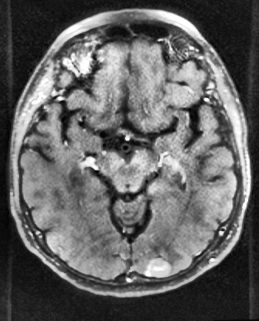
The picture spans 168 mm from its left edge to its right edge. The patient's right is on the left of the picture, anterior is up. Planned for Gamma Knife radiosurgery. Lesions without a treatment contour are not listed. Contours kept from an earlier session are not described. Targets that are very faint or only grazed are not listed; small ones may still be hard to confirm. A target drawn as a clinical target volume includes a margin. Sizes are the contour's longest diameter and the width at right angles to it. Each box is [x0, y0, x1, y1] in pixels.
T1-weighted brain MRI for radiotherapy planning; transverse slice. A metastasis in the left occipital lobe measures 17 x 12 mm; position: box [144, 260, 170, 277]. Position of the brainstem: box [97, 148, 166, 193].